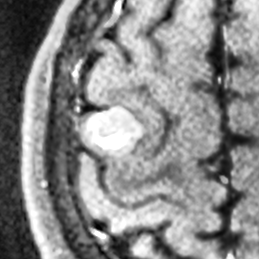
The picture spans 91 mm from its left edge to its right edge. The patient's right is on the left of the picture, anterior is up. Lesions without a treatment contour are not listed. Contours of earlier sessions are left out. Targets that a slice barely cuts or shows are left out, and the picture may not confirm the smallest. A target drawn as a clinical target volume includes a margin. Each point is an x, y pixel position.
Planning MRI of the brain, T1, axial image, close-up. There is a metastasis in the right frontal lobe, 21 x 17 mm, at (115, 132).